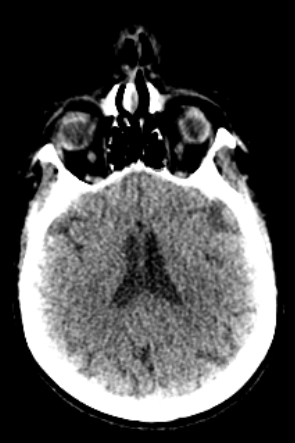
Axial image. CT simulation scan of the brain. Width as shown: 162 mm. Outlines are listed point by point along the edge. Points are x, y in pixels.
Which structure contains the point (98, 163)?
The right optic nerve.
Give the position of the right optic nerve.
outline (96, 159) (103, 164) (103, 169) (100, 169) (94, 161)
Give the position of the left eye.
outline (183, 99) (207, 103) (217, 118) (215, 137) (198, 151) (183, 151) (165, 130) (168, 112)